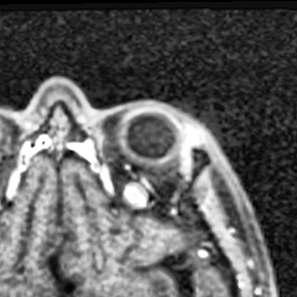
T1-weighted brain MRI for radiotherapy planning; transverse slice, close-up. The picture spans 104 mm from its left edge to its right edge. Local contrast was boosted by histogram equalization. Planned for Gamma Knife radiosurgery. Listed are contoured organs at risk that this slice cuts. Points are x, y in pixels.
{"left eye": "(149, 135)"}